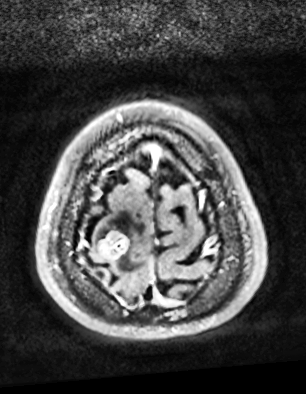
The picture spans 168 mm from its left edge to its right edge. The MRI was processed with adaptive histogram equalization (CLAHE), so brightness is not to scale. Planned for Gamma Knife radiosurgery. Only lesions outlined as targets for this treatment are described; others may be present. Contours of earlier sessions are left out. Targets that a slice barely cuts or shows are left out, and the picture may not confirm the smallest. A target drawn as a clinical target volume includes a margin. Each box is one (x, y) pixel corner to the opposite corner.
Transverse image. Brain MRI, T1-weighted. There is a metastasis in the right frontal lobe, 17 x 14 mm, at box (100, 232) to (128, 259).